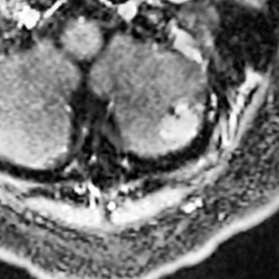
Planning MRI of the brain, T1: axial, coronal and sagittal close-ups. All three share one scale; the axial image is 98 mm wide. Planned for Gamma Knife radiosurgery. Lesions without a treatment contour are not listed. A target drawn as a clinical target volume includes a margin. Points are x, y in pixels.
Axial: 13 mm across and 16 mm from front to back.
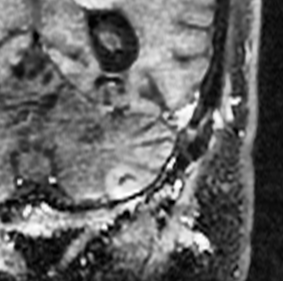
Coronal: 14 mm wide and 6 mm high (largest piece).
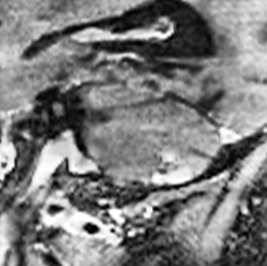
Sagittal: 16 mm from front to back and 6 mm high (largest piece), (162, 174); (166, 157).
The metastasis in the left cerebellar hemisphere measures 14 mm from side to side, 16 mm from front to back and 11 mm in height, with a volume of 1.0 mL.